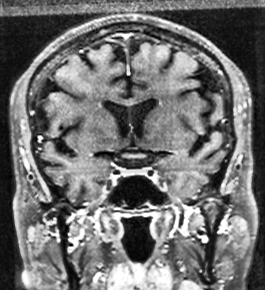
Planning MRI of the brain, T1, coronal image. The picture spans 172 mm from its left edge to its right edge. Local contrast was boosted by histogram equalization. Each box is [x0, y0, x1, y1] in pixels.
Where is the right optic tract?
box [124, 155, 132, 157]
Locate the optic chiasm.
box [124, 155, 147, 160]